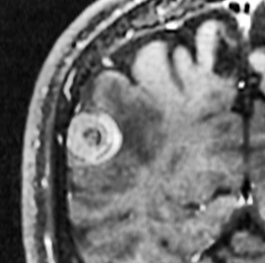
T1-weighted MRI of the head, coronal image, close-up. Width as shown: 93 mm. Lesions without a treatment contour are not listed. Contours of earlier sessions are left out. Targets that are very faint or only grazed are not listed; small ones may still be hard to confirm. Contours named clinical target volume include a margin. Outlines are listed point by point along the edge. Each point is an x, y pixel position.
{"target": "metastasis in the right parietal lobe, 20 x 18 mm, outline 80,113 113,116 124,136 121,150 102,162 87,162 69,148 67,128"}